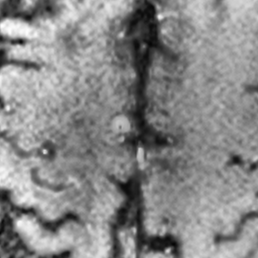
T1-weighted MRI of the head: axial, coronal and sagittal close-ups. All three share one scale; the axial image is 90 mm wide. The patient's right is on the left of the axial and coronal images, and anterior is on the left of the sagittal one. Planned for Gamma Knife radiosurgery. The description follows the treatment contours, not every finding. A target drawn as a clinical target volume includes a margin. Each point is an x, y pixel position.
Axial: 8 mm across and 7 mm from front to back (largest piece), (119, 125); (119, 140).
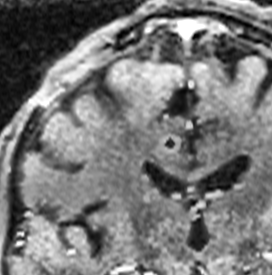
Coronal: 8 mm wide and 6 mm high.
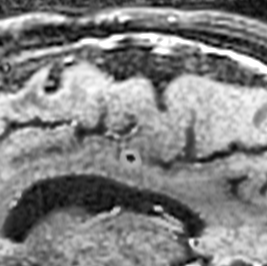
Sagittal: 7 mm from front to back and 6 mm high (largest piece), (130, 155); (144, 151).
The metastasis on the right measures 8 mm from side to side, 10 mm from front to back and 6 mm in height, with a volume of 0.21 mL.